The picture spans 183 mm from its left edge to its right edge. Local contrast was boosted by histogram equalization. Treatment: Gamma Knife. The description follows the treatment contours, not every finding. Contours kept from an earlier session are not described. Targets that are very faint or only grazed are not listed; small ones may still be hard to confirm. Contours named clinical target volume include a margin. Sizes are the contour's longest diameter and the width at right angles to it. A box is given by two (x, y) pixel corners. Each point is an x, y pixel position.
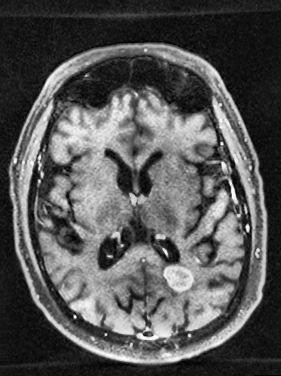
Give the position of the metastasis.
A metastasis in the left parietal lobe, 21 x 17 mm: box (163, 264)-(194, 292).
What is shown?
Planning MRI of the brain, T1; axial slice.